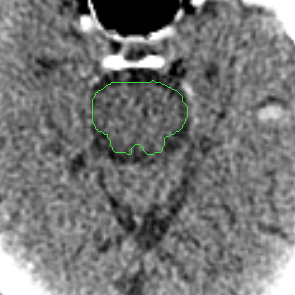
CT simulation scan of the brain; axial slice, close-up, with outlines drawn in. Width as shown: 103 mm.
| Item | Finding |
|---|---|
| Green | the brainstem |